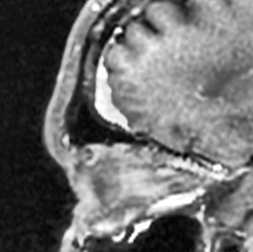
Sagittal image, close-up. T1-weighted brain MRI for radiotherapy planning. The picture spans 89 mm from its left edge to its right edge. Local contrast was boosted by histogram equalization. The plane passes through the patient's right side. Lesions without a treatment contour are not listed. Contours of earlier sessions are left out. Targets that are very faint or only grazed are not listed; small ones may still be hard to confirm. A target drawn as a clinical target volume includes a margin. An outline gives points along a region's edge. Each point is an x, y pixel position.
{"target": "metastasis in the right frontal lobe, 27 x 9 mm, outline (99, 59) (104, 60) (106, 88) (111, 94) (109, 100) (116, 111) (125, 119) (126, 131) (119, 125) (112, 125) (102, 119) (101, 115) (96, 112) (94, 97) (96, 95) (96, 63)"}